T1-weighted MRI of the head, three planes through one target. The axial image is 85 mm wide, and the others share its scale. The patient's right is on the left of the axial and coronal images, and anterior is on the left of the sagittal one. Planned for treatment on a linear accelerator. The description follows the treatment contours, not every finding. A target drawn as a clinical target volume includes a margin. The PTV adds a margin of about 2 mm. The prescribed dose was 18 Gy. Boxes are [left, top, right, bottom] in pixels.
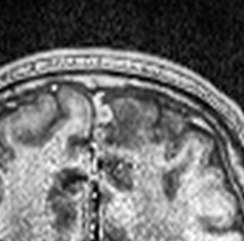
Axial: 7 mm across and 7 mm from front to back, box [96, 109, 117, 130].
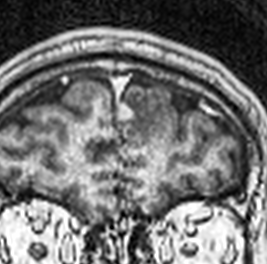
Coronal: 7 mm wide and 8 mm high, box [117, 100, 138, 124].
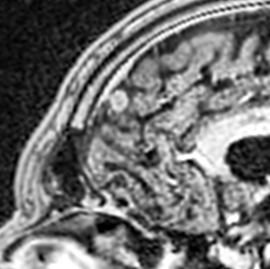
Sagittal: 7 mm from front to back and 8 mm high, box [114, 89, 135, 112].
- The metastasis in the left frontal lobe measures 7 mm from side to side, 7 mm from front to back and 8 mm in height, with a volume of 0.26 mL.